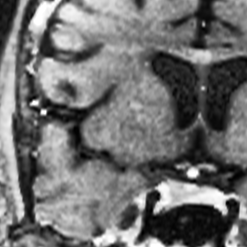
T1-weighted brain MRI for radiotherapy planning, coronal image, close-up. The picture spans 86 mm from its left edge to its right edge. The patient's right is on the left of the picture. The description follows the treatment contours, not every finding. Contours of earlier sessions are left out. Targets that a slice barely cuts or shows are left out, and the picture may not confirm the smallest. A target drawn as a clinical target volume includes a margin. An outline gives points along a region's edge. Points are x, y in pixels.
Findings: There is a metastasis in the right thalamus, 4 mm, at outline (132, 103) (140, 104) (141, 108) (140, 109) (132, 109).
Impression: Metastasis in the right thalamus.